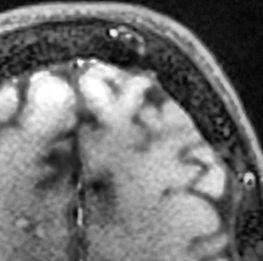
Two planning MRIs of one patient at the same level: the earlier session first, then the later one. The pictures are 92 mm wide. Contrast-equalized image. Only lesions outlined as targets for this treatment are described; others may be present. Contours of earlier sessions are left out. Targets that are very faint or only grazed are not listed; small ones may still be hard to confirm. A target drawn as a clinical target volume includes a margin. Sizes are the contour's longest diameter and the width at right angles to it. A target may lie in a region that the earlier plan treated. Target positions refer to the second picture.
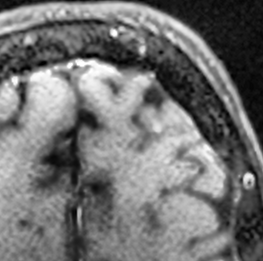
On the later scan a metastasis in the left frontal lobe was outlined as a new target, 2 mm; the earlier plan had no target here.